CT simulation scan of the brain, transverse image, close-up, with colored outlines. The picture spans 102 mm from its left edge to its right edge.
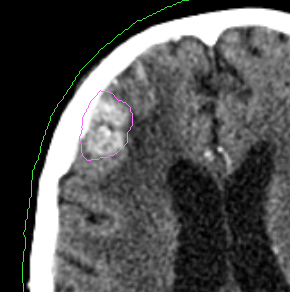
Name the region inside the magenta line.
The gross tumor volume (GTV) of a metastasis in the right frontal lobe.
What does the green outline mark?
The external contour of the head.